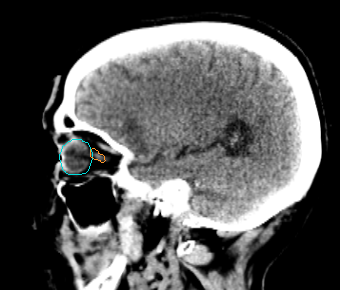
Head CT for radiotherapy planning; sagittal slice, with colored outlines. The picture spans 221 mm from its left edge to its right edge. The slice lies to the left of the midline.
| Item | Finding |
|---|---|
| Cyan | the left eye |
| Orange | the left optic nerve |